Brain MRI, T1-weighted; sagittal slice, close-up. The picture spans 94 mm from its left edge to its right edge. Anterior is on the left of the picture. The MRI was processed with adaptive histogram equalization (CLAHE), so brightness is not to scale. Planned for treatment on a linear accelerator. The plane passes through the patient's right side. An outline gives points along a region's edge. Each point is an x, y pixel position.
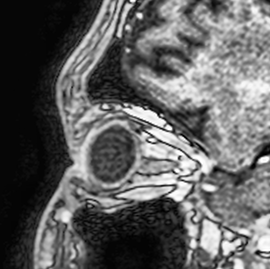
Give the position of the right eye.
outline (121, 111) (133, 112) (151, 157) (126, 193) (94, 193) (82, 173) (82, 142)
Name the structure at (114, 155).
The right eye.
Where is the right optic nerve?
outline (149, 163) (172, 163) (180, 174) (157, 175) (152, 181) (146, 181) (144, 170)